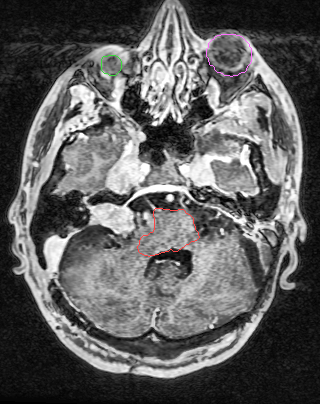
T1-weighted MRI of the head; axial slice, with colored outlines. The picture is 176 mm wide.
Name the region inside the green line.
The right eye.
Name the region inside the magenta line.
The left eye.
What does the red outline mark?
The brainstem.